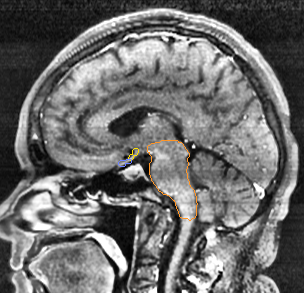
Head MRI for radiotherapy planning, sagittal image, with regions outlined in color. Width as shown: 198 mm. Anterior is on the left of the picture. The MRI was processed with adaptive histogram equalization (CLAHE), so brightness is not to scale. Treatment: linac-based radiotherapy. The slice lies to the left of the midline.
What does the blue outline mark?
The optic chiasm.
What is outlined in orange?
The brainstem.
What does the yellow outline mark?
The left optic tract.